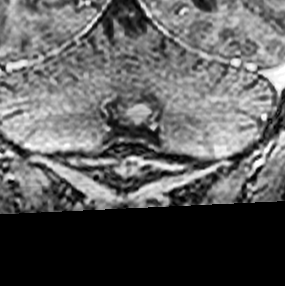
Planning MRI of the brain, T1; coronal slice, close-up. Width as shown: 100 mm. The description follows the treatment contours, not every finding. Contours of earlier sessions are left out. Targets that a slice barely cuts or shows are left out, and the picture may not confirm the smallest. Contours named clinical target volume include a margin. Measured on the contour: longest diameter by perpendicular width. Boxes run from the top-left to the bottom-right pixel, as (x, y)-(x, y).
There is a metastasis in the left cerebellar hemisphere, 8 mm, at box (129, 105)-(152, 125).